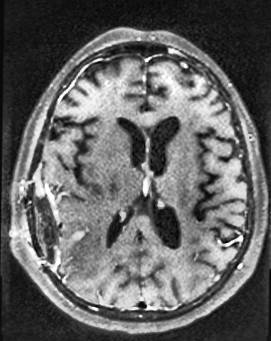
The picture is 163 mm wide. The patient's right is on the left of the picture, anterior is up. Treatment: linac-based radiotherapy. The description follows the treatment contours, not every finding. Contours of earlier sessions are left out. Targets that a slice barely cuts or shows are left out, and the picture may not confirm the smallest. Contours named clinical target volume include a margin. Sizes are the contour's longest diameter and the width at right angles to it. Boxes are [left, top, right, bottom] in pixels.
Axial image. Brain MRI, T1-weighted. A surgical cavity in the right temporal region, 67 x 32 mm: box [30, 161, 85, 272].